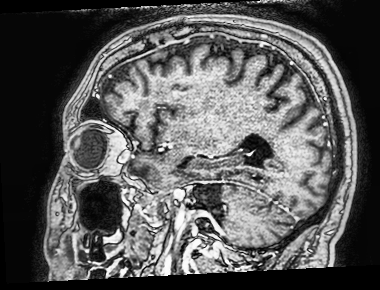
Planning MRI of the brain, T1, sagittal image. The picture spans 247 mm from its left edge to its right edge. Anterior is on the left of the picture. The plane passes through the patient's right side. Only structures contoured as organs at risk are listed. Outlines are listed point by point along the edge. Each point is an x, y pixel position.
Right hippocampus: outline 234,156 243,157 241,168 231,168 228,171 183,171 191,159 232,159. The right eye is at outline 89,125 106,125 112,138 112,153 105,168 80,171 72,164 70,142. Right lens: outline 77,136 88,139 82,151 73,149.